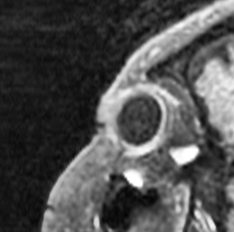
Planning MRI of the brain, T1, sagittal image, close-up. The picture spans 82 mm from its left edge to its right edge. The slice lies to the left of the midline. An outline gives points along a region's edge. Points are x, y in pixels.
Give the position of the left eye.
outline (125, 92) (153, 92) (177, 116) (177, 145) (153, 169) (118, 166) (99, 139) (106, 107)